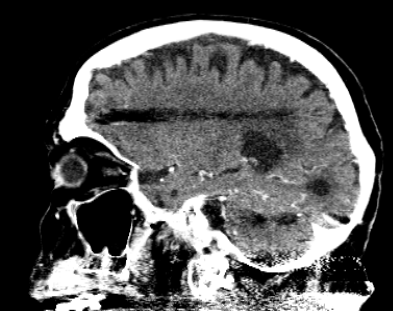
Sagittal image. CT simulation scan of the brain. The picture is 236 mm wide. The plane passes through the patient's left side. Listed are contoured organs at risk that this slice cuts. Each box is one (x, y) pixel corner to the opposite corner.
Left optic nerve: box (121, 176) to (132, 180).